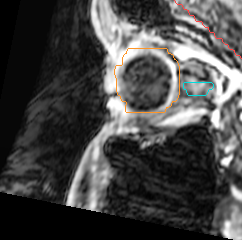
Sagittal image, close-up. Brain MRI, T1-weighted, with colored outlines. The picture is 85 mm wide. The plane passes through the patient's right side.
- Red: the brain.
- Orange: the right eye.
- Cyan: the right optic nerve.